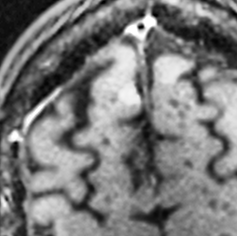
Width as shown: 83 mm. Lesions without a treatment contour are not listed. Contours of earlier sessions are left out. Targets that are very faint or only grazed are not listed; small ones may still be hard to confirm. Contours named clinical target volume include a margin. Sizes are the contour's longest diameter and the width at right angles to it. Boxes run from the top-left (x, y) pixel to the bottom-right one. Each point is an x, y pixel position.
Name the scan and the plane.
T1-weighted MRI of the head, transverse image, close-up.
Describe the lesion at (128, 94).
A metastasis of 9 x 8 mm lies in the right frontal lobe.